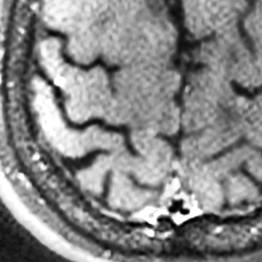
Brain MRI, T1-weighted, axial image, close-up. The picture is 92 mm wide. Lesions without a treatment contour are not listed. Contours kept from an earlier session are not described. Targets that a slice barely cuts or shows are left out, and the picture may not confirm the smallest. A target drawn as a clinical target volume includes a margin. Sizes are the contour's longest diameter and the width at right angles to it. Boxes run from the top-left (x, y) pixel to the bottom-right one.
- There is a metastasis in the right frontal lobe, 4 mm, at box (146, 129) to (155, 138).